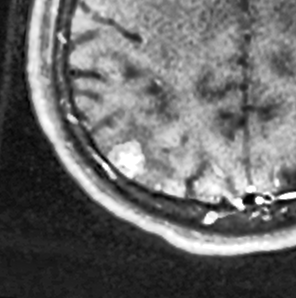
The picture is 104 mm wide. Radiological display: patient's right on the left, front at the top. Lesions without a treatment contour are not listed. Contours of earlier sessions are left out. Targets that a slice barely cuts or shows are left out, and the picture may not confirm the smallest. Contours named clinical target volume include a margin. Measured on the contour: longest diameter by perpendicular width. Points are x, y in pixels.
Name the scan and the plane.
T1-weighted brain MRI for radiotherapy planning, axial image, close-up.
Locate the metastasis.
A metastasis in the right parietal lobe, 8 x 6 mm: (131, 150); (134, 171).